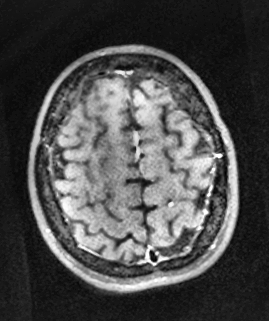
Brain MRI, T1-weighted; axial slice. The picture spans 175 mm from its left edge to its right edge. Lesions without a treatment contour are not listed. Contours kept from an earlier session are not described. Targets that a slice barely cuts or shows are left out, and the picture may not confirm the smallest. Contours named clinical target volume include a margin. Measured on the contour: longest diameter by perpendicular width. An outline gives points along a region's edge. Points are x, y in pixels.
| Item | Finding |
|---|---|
| Target | metastasis in the left frontal lobe, 5 mm, outline 170,200 176,203 173,209 167,206 |